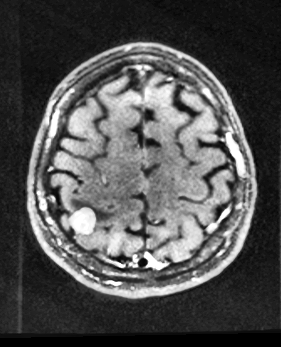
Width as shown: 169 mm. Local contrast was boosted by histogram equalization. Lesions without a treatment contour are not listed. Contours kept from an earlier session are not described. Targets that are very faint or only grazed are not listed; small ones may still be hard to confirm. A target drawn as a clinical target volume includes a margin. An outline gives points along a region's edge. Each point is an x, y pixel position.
Transverse image. Brain MRI, T1-weighted. A metastasis in the right parietal lobe measures 16 mm; position: outline 82,207 89,207 96,216 94,226 90,232 82,232 75,229 70,223 70,216 74,212 80,210.